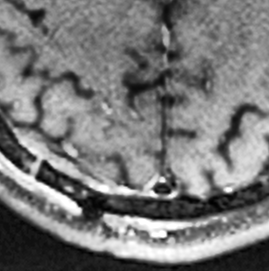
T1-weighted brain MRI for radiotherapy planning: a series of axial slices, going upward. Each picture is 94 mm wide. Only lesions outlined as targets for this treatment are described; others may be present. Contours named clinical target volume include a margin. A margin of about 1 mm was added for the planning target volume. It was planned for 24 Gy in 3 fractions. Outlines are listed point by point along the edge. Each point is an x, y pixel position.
Axial: 13 mm across and 16 mm from front to back.
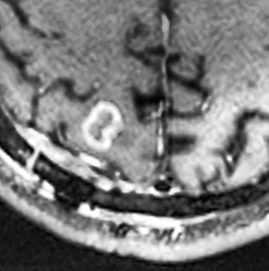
Axial: 17 mm across and 19 mm from front to back.
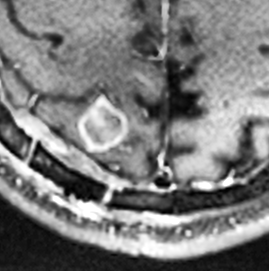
Axial: 20 mm across and 21 mm from front to back, outline (103, 95) (112, 97) (129, 116) (132, 137) (121, 153) (93, 156) (81, 149) (76, 125) (87, 106).
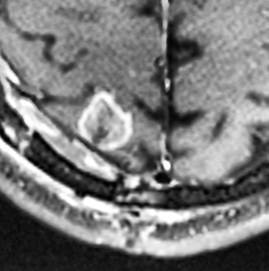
Axial: 21 mm across and 22 mm from front to back, outline (96, 88) (112, 88) (138, 119) (138, 142) (128, 152) (84, 151) (75, 125).
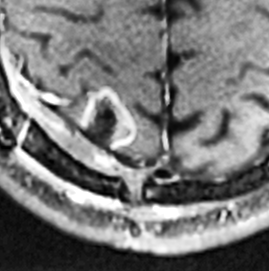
Axial: 21 mm across and 22 mm from front to back, outline (102, 89) (115, 89) (137, 122) (137, 140) (121, 150) (93, 151) (76, 134) (84, 101).
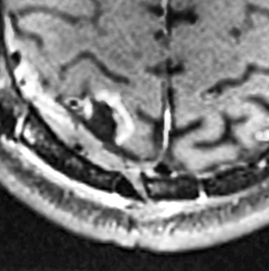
Axial: 19 mm across and 19 mm from front to back.
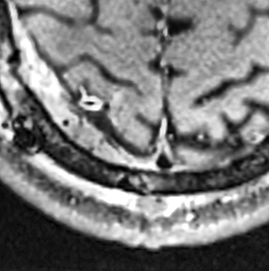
Axial: 12 mm across and 12 mm from front to back.
The metastasis in the right parietal lobe measures 21 mm from side to side, 24 mm from front to back and 23 mm in height, with a volume of 5.2 mL.